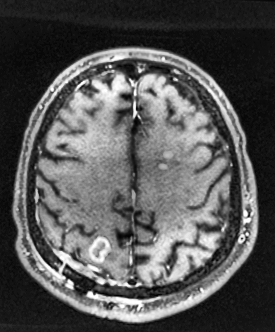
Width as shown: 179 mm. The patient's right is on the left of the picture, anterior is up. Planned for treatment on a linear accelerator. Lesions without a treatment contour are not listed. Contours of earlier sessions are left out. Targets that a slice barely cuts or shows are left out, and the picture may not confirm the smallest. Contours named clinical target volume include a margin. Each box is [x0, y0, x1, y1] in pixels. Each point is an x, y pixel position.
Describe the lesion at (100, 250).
In the right parietal lobe, a metastasis of 20 x 17 mm.
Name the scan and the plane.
Brain MRI, T1-weighted; transverse slice.